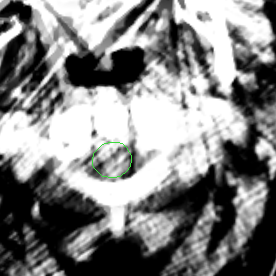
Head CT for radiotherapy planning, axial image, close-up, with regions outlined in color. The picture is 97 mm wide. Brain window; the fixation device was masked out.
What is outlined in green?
The spinal cord.